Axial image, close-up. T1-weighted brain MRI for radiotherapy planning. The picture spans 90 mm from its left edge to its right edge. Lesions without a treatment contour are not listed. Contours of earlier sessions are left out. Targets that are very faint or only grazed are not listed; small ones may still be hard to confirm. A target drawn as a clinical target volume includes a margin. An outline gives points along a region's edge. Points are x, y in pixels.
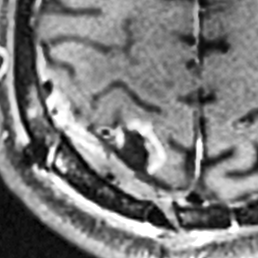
There is a metastasis in the right parietal lobe, 20 mm, at outline (146, 119) (153, 124) (153, 134) (161, 146) (161, 161) (154, 165) (153, 171) (124, 169) (109, 159) (116, 141) (116, 130) (119, 127) (139, 127).